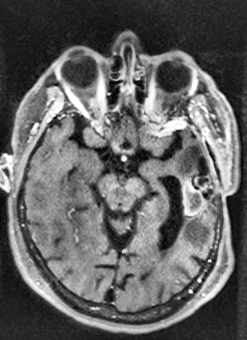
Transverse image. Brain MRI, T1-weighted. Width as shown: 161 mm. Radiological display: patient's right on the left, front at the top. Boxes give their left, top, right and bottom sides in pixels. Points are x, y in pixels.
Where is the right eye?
box left=61, top=51, right=98, bottom=89
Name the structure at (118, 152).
The optic chiasm.
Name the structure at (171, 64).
The left lens.
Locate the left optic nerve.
box left=156, top=90, right=167, bottom=104
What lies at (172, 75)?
The left eye.